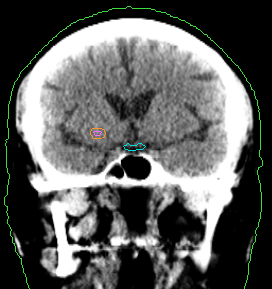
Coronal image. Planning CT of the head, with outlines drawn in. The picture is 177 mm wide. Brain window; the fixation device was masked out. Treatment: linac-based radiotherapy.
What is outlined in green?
The external contour of the head.
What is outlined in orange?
The planning target volume (PTV).
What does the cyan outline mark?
The optic chiasm.
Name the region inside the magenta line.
The gross tumor volume (GTV) of a metastasis in the right inferior frontal lobe.